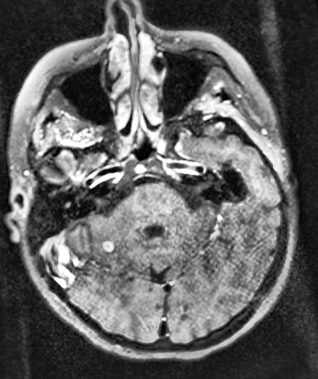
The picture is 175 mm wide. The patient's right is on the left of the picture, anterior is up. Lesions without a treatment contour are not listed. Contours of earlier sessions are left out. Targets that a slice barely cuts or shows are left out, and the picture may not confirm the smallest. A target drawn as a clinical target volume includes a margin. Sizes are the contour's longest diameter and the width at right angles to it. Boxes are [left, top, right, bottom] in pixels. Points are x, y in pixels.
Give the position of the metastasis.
A metastasis in the right cerebellar hemisphere, 8 mm: box [102, 240, 115, 252].
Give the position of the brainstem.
box [125, 183, 181, 227]
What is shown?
Axial image. Brain MRI, T1-weighted.